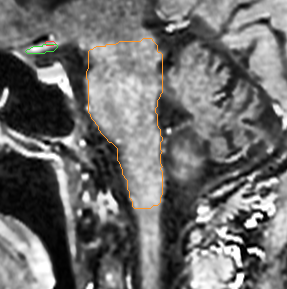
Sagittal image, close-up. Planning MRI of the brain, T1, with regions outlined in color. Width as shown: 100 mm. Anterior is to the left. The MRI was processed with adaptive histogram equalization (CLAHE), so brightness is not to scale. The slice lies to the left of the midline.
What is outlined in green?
The optic chiasm.
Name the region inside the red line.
The left optic tract.
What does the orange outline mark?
The brainstem.